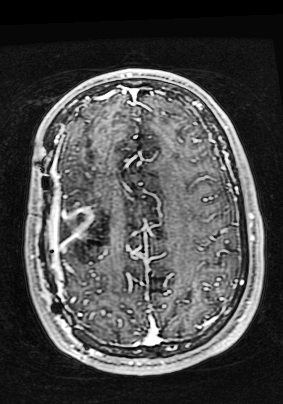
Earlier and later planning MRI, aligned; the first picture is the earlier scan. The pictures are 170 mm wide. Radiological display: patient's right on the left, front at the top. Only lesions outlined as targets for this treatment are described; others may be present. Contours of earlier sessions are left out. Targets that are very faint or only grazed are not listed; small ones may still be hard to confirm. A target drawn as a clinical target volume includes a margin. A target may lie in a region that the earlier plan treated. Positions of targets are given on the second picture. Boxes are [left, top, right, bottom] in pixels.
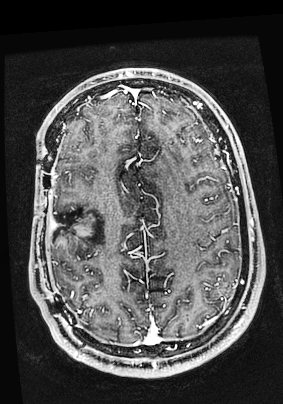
On the later scan the tumor in the right frontoparietal region was outlined again, 27 x 17 mm, position box [55, 219, 93, 252]. Its outlined volume was 34.6 mL in the earlier plan and is 3.8 mL now.